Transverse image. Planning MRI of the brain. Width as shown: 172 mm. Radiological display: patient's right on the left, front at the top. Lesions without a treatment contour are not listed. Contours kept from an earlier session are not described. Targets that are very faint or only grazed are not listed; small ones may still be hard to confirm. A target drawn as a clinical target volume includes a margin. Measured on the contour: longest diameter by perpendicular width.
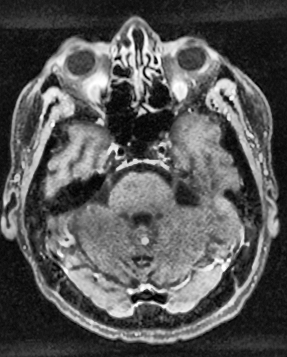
- In the cerebellum, a metastasis of 5 mm.